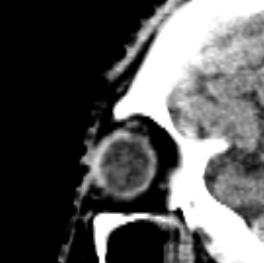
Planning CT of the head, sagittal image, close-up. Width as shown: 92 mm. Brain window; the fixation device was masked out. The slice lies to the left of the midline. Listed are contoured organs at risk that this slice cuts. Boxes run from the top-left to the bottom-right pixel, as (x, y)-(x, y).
- Left eye: box (91, 130)-(158, 196).